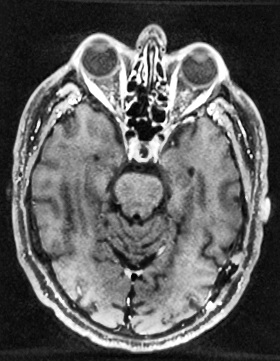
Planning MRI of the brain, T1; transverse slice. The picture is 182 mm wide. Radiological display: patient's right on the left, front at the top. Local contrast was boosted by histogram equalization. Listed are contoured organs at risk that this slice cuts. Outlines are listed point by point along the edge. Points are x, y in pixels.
- Position of the left eye: outline 193,46 208,47 221,62 217,79 205,89 186,85 178,74 180,56.
- Position of the right eye: outline 96,38 111,41 122,56 119,72 104,82 87,78 78,63 81,49.
- Brainstem: outline 126,171 154,174 162,181 164,196 150,215 137,210 126,214 113,194 115,179.